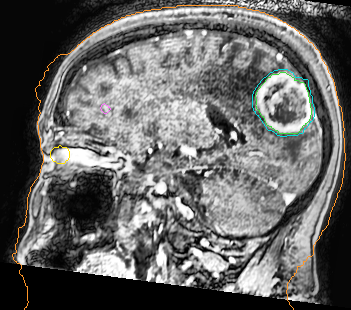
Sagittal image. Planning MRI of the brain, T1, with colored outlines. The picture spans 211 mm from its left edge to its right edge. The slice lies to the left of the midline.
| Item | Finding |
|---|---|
| Green | the gross tumor volume (GTV) of a metastasis in the left parietal lobe |
| Magenta | the combined planning target volume of several targets |
| Cyan | the planning target volume (PTV) |
| Orange | the external contour of the head |
| Yellow | the left eye |